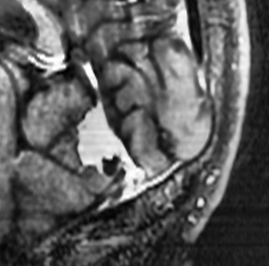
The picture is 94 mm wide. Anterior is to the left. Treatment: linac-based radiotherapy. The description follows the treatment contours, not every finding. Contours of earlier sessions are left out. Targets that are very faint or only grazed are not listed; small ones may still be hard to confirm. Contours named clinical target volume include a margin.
Findings: Sagittal image, close-up. T1-weighted MRI of the head. A metastasis of 28 x 20 mm lies in the cerebellum.
Impression: Metastasis in the cerebellum.